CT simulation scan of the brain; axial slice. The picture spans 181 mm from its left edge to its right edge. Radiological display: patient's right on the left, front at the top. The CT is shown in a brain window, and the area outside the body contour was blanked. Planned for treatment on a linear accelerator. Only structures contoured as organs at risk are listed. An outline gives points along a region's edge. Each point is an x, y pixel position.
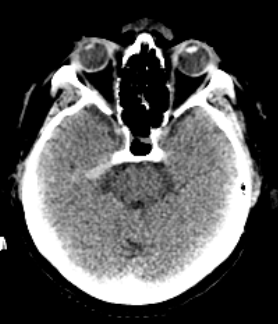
The right eye is at outline 85,36 104,37 109,45 109,54 97,67 85,67 75,57 74,47. Position of the left eye: outline 190,37 206,40 212,49 210,67 197,74 180,70 174,60 175,46. Brainstem: outline 148,164 163,170 164,191 150,201 139,198 127,202 115,187 115,176 123,168. Position of the left optic nerve: outline 184,89 188,92 174,111 170,120 167,122 166,125 160,125 166,118 173,104 178,100 180,94. The left lens is at outline 189,46 196,46 201,49 202,53 201,54 191,53 189,51. The right lens is at outline 89,41 93,42 93,46 86,47 85,43.